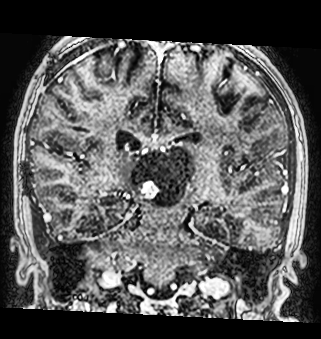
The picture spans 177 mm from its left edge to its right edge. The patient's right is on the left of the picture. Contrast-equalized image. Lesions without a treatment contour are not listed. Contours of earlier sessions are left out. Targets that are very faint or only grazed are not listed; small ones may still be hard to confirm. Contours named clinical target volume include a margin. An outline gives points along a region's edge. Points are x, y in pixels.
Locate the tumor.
A tumor on the right measures 12 x 6 mm; position: outline 139,191 161,191 153,200 145,200 139,195; outline 146,181 153,181 158,189 140,189 141,185.
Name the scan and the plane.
Brain MRI, T1-weighted; coronal slice.